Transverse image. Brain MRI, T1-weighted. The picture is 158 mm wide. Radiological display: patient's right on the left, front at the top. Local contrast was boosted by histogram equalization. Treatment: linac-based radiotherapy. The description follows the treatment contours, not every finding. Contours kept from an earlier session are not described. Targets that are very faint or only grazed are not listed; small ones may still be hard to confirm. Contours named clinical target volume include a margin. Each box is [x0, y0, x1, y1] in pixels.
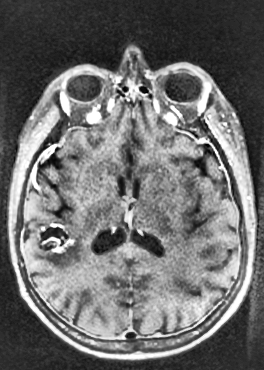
- A metastasis in the right temporal lobe, 22 x 20 mm: box [39, 223, 74, 255].